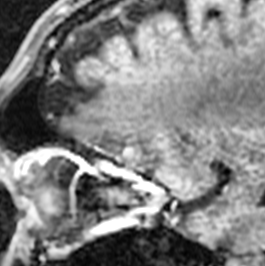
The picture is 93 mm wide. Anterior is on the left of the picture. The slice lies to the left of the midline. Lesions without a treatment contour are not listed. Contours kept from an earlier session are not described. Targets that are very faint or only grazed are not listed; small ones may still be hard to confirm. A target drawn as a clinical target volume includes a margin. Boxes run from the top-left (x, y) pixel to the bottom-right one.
Findings: T1-weighted MRI of the head, sagittal image, close-up. A metastasis in the left frontal lobe measures 4 mm; position: box (125, 145) to (136, 153). The left eye is at box (5, 162) to (75, 234). The left optic nerve is at box (132, 196) to (147, 202).
Impression: Metastasis in the left frontal lobe.